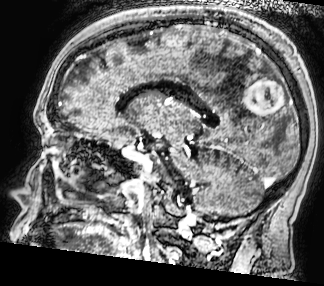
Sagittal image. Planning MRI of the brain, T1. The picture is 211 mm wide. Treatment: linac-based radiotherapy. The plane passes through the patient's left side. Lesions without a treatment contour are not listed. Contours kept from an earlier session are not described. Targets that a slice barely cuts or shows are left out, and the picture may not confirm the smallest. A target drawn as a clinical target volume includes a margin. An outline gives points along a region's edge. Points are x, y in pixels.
{"target": "metastasis in the left parietal lobe, 29 x 25 mm, outline (255, 75) (264, 81) (275, 81) (282, 87) (284, 100) (277, 111) (257, 114) (247, 106) (245, 98) (250, 85) (246, 80)"}